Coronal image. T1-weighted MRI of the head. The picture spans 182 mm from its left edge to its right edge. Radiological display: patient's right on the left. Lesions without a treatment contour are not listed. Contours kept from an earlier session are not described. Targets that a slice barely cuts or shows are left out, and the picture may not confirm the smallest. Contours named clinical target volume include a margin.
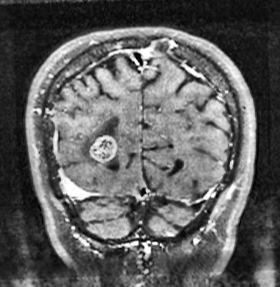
{"target": "metastasis in the right parieto-occipital region, 19 x 17 mm"}